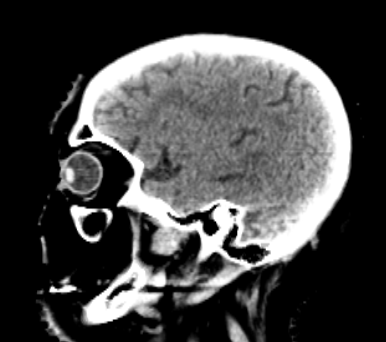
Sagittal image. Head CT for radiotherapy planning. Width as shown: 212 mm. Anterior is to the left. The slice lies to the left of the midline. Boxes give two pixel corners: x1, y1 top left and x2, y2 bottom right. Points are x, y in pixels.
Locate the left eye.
box x1=61 y1=152 x2=103 y2=194
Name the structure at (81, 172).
The left eye.
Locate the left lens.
box x1=65 y1=167 x2=75 y2=183